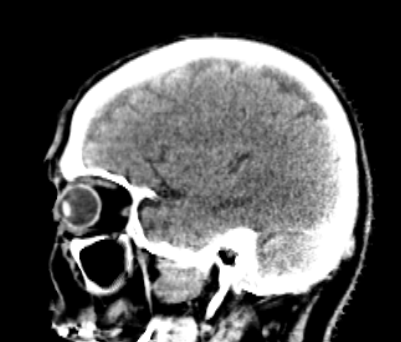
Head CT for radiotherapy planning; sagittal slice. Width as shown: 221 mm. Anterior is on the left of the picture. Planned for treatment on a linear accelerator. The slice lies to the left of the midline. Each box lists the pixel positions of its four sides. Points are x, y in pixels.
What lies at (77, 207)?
The left eye.
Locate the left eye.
box left=54, top=185, right=101, bottom=231
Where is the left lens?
box left=62, top=199, right=71, bottom=217